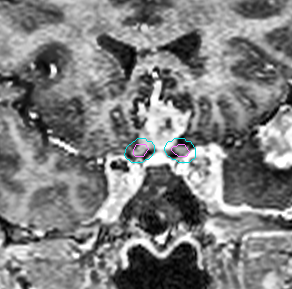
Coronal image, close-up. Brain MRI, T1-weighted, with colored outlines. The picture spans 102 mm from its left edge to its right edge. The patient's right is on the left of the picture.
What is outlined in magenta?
The optic apparatus.
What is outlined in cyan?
The planning risk volume of the optic apparatus, which adds a margin to it.